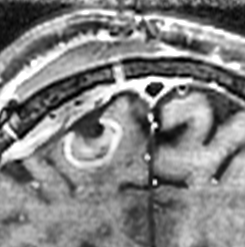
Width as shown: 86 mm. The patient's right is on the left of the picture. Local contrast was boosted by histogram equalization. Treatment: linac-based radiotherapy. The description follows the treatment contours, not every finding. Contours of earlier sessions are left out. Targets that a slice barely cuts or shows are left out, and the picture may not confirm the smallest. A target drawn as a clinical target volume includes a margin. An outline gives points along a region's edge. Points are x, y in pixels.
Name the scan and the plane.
Coronal image, close-up. Brain MRI, T1-weighted.
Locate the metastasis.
A metastasis in the right parietal lobe, 23 mm: outline 80,113 104,116 124,134 119,158 95,177 75,174 63,153 63,125.